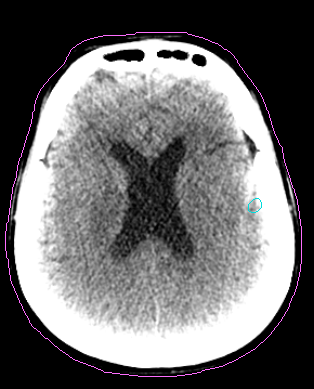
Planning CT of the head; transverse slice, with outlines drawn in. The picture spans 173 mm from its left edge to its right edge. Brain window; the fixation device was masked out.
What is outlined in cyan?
The gross tumor volume (GTV) of a metastasis in the left frontoparietal region.
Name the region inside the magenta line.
The external contour of the head.